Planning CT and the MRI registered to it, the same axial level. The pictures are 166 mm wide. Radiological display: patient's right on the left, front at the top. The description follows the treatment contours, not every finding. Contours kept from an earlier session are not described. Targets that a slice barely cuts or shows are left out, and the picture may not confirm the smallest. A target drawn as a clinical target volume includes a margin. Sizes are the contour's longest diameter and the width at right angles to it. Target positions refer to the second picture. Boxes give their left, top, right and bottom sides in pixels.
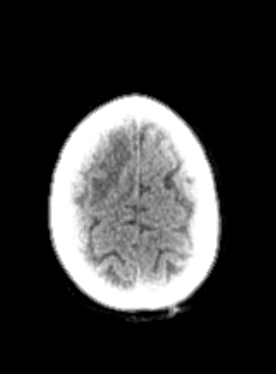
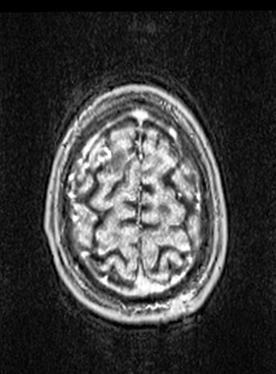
A metastasis in the right frontal lobe measures 13 mm; position: box left=91, top=144, right=110, bottom=163.